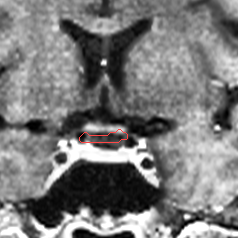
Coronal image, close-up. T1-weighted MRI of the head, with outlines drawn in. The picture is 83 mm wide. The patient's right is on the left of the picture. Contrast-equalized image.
- Red: the optic chiasm.